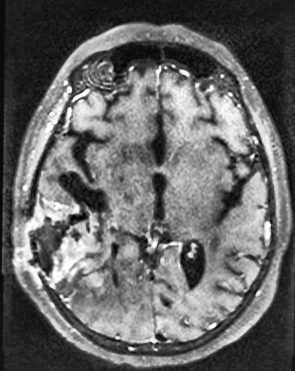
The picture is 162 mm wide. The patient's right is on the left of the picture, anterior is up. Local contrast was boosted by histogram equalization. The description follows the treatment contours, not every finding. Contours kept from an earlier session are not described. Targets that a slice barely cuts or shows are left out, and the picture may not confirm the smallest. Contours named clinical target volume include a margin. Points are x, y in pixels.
{"study": "Planning MRI of the brain, T1; transverse slice", "target": "resection cavity in the right temporal region, 67 x 49 mm, (70, 241)"}